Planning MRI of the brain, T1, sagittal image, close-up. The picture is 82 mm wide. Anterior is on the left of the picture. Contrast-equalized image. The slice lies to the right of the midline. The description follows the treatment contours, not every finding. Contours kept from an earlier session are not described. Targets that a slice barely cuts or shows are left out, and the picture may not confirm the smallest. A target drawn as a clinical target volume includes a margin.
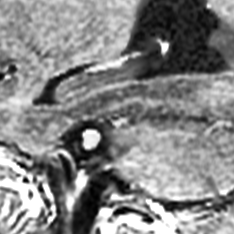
In the region of the right internal auditory canal and cerebellopontine angle, a tumor of 8 mm.